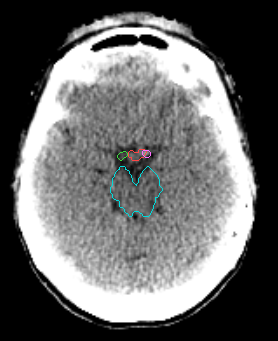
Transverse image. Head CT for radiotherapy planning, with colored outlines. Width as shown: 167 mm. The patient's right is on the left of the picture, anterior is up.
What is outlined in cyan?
The brainstem.
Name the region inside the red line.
The optic chiasm.
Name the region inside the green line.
The right optic tract.
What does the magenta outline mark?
The left optic tract.